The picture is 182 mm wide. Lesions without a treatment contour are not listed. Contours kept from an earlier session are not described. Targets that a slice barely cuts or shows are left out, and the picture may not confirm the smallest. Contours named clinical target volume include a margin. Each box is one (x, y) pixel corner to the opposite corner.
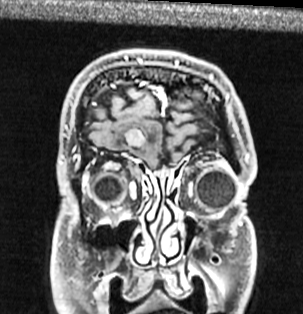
T1-weighted brain MRI for radiotherapy planning, coronal image. A metastasis in the right frontal lobe measures 14 x 10 mm; position: box (125, 126) to (146, 143).